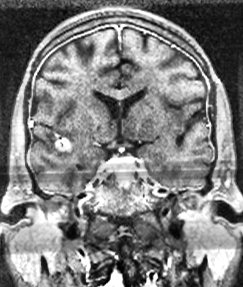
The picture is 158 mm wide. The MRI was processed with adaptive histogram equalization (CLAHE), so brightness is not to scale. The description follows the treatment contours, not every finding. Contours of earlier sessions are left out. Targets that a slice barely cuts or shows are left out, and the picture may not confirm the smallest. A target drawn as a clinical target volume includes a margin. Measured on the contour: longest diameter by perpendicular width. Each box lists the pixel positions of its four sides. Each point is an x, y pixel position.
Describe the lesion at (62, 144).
There is a metastasis in the right temporal lobe, 15 x 11 mm.
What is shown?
Planning MRI of the brain, T1, coronal image.